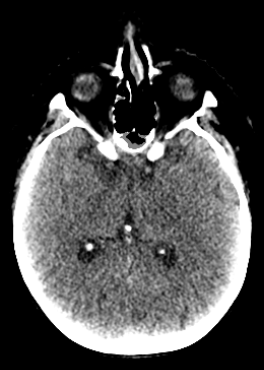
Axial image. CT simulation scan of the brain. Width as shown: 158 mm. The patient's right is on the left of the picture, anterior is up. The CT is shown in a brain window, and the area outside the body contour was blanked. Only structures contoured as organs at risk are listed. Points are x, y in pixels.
The left eye is at (182, 85). Right eye: (86, 84).